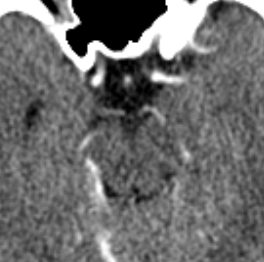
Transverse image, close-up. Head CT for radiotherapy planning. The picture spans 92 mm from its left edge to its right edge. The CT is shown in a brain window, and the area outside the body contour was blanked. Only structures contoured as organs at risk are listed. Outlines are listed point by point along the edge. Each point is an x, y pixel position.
Findings: The left optic nerve is at outline 164,38 166,45 160,54 154,54 146,50. The brainstem is at outline 152,115 166,117 177,127 179,150 162,169 160,184 151,195 137,197 140,189 132,185 130,197 121,197 102,176 80,164 81,145 95,125 109,117 119,119 131,142 142,121.